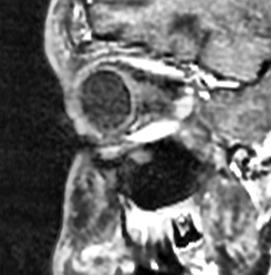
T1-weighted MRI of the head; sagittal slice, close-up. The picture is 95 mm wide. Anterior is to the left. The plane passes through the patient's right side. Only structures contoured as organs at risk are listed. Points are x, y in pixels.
- Right eye: (104, 94).